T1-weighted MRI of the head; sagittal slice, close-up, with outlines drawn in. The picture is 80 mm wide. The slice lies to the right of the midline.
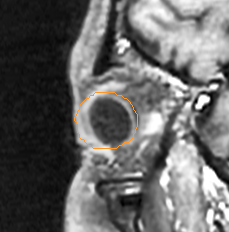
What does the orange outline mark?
The right eye.